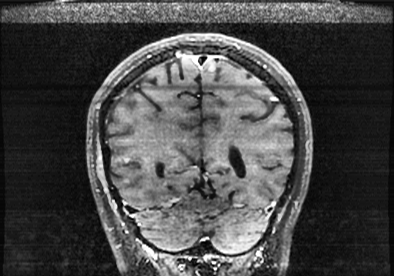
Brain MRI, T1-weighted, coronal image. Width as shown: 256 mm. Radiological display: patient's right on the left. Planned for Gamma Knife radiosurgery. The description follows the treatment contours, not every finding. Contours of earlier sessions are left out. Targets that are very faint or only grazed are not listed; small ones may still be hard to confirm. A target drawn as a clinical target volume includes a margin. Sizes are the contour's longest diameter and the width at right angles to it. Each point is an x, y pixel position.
Findings: A metastasis in the right temporal lobe, 4 mm: (126, 159). A metastasis in the right temporal lobe measures 4 mm; position: (126, 180). A metastasis in the right temporo-occipital region, 3 mm: (164, 184). There is a metastasis in the left frontoparietal region, 6 x 4 mm, at (211, 68).
Impression: 4 targets described on this slice.